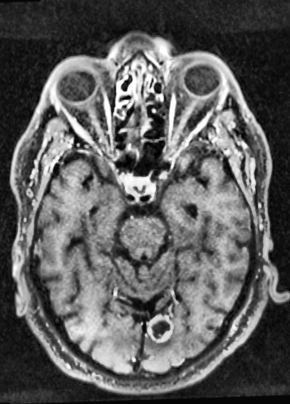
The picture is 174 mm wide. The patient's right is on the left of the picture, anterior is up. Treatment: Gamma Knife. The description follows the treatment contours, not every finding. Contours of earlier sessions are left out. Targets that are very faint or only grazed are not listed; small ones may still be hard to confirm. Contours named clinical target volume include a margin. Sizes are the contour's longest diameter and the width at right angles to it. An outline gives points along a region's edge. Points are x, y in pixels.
Planning MRI of the brain, T1; axial slice. A metastasis on the left measures 19 x 17 mm; position: outline 158,315 169,315 174,323 172,337 165,343 155,343 147,335 148,322. Right optic nerve, in 2 parts: outline 94,126 97,127 100,133 100,140 97,140 94,135 93,131; outline 109,153 121,164 122,171 116,171 113,168. Left eye: outline 189,50 210,54 222,73 218,90 203,102 185,101 171,87 170,68. Right eye: outline 80,58 96,60 111,79 109,96 89,111 71,107 58,89 61,72.